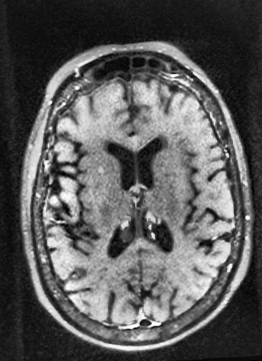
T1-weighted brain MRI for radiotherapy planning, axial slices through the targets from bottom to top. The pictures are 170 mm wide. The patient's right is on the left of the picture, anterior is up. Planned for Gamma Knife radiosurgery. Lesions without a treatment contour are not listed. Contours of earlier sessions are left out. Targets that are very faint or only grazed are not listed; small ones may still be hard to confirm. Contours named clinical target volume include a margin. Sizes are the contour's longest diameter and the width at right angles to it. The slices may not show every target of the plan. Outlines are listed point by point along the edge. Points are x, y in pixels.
A metastasis in the right thalamus, 4 mm: outline (100, 168) (103, 169) (103, 173) (99, 173).
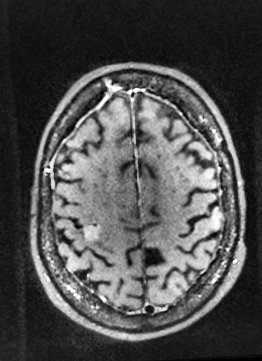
There is a metastasis in the right precentral gyrus, 14 x 12 mm.
The largest target shown is the metastasis in the right precentral gyrus, 0.71 mL.